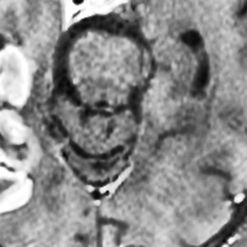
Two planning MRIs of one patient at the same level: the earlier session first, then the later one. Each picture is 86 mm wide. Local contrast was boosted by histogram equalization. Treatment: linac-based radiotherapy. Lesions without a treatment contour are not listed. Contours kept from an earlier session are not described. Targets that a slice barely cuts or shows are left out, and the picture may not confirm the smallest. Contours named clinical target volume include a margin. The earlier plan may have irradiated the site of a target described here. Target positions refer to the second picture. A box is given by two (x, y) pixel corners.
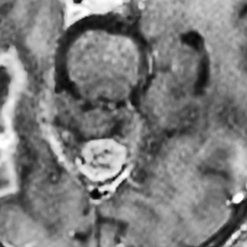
{"target 1": "new metastasis in the cerebellar vermis, 18 x 15 mm, position box (76, 140)-(127, 183), not a target earlier"}